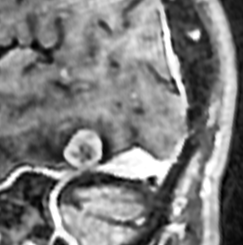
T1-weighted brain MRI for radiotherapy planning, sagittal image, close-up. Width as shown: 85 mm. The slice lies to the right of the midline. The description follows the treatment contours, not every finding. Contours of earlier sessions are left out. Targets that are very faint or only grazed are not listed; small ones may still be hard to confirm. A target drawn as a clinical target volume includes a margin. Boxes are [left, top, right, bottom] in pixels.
{"target": "metastasis in the right temporal lobe, 14 x 13 mm, box [66, 130, 102, 167]"}